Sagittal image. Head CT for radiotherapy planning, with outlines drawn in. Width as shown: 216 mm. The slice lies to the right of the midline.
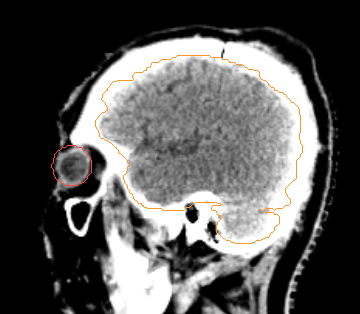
{"orange": "the brain", "red": "the right eye"}